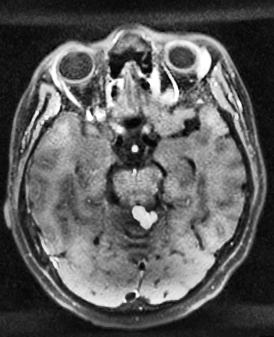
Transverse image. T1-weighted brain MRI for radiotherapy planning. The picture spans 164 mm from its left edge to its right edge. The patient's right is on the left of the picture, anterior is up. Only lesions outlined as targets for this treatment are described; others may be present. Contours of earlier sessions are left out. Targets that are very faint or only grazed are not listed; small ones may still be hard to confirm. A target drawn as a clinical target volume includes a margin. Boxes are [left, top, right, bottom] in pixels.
{"target": "metastasis in the left cerebellar hemisphere, 17 x 12 mm, box [133, 205, 158, 228]", "brainstem": "box [110, 167, 159, 211]", "right optic nerve": "box [111, 124, 118, 131]", "right eye": "box [57, 42, 97, 82]"}